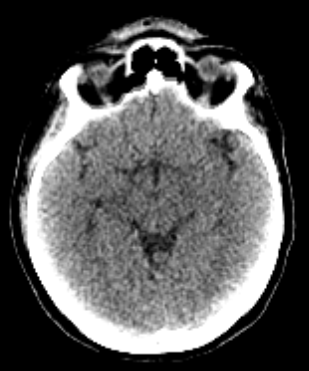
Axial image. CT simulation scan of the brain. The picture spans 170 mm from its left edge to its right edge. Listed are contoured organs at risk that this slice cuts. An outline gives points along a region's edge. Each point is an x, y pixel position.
The brainstem is at outline 135,181 147,183 157,193 169,183 181,183 191,195 191,208 168,229 148,231 135,220 125,202 125,193.